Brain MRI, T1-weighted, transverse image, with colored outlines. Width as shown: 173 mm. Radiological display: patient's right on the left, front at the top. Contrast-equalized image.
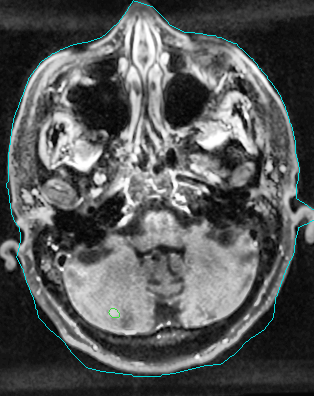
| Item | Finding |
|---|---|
| Green | the gross tumor volume (GTV) of a metastasis in the right cerebellar hemisphere |
| Cyan | the external contour of the head |